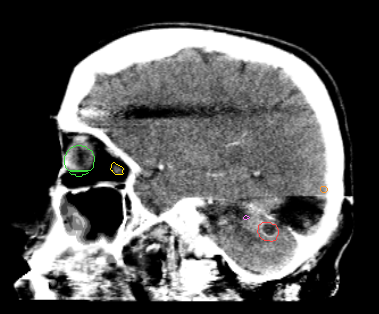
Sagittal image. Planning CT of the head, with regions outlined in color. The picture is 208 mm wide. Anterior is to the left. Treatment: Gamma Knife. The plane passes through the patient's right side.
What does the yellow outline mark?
The right optic nerve.
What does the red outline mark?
The gross tumor volume (GTV) of a metastasis in the right cerebellar hemisphere.
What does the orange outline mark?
The gross tumor volume (GTV) of a metastasis in the right occipital lobe.
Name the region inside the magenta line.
The gross tumor volume (GTV) of a metastasis in the right cerebellar hemisphere.
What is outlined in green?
The right eye.